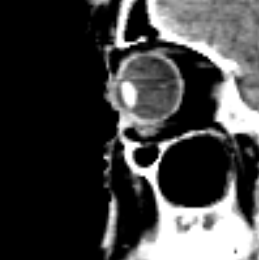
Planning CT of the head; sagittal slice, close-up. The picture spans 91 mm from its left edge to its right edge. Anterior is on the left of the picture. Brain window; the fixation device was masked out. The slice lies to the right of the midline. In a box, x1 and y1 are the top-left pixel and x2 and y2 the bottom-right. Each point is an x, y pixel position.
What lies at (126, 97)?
The right lens.
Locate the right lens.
box x1=119 y1=85 x2=135 y2=108
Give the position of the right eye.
box x1=104 y1=59 x2=180 y2=134